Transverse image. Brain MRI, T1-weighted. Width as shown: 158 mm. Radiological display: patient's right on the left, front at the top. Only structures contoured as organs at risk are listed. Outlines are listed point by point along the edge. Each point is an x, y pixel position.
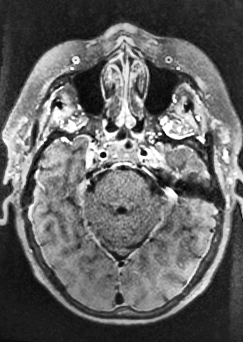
Findings: Position of the brainstem: outline (111, 174) (140, 176) (148, 192) (147, 202) (135, 207) (120, 206) (114, 209) (99, 203) (95, 193) (96, 186) (102, 178).